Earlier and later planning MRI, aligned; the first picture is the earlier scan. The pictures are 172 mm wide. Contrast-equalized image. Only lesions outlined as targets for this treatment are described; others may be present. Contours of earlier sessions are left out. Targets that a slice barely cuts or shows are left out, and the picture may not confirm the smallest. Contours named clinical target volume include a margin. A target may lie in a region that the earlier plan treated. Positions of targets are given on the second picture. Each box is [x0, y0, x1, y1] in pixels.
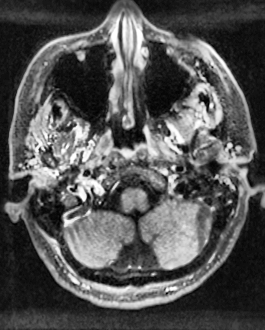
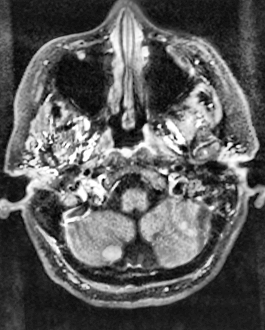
New target on the later scan: a metastasis in the right cerebellar hemisphere, 13 x 10 mm, position box [103, 245, 122, 260]. The earlier plan had no target at this site. On the later scan a metastasis in the left cerebellar hemisphere was outlined as a target, 5 mm, position box [179, 223, 185, 229]; it was not a target in the earlier plan.